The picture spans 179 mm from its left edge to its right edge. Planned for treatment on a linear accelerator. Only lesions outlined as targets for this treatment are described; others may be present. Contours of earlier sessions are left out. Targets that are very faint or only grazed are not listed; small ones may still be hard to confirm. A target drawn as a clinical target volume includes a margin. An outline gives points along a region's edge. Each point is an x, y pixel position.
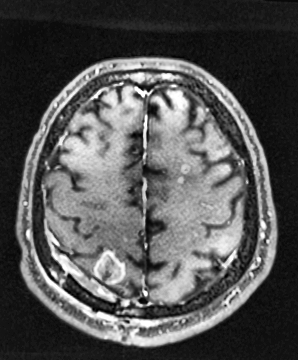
Transverse image. T1-weighted brain MRI for radiotherapy planning. A metastasis in the right parietal lobe, 24 x 21 mm: outline 104,249 114,249 122,255 125,265 128,266 128,280 123,285 108,286 97,284 96,277 93,276 93,269 97,262 97,257.